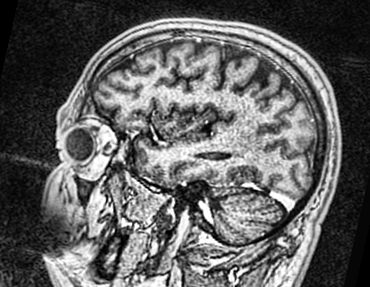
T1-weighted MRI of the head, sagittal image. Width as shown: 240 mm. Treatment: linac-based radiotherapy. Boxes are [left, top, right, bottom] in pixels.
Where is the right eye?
box [67, 128, 100, 162]